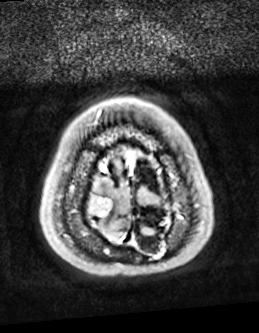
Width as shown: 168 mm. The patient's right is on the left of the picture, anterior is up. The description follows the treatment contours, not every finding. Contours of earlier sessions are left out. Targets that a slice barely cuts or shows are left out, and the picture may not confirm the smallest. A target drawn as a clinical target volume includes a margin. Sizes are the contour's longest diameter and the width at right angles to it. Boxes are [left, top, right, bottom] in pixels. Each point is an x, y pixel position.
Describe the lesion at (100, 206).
There is a metastasis in the right frontal lobe, 17 x 15 mm.
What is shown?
T1-weighted brain MRI for radiotherapy planning; transverse slice.